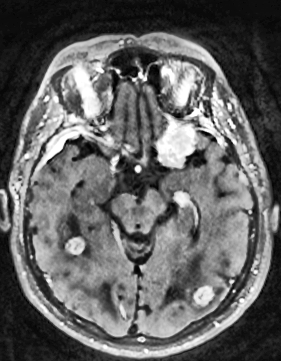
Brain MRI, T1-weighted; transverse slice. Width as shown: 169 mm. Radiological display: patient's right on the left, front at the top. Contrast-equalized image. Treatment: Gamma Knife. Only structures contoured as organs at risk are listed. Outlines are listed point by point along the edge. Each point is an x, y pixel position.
Position of the brainstem: outline (151, 188) (159, 190) (166, 201) (167, 211) (157, 219) (147, 234) (129, 234) (110, 209) (112, 200) (117, 195) (129, 193) (133, 194) (136, 202) (139, 204) (145, 192). The optic chiasm appears in 2 pieces: outline (119, 147) (125, 147) (132, 157) (122, 153); outline (146, 156) (152, 156) (152, 160) (150, 162) (151, 166) (143, 165) (140, 162) (140, 159).